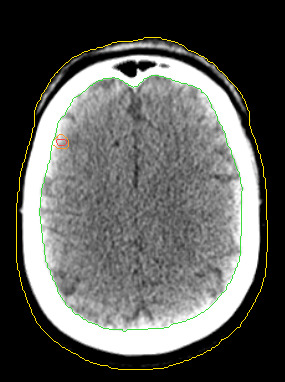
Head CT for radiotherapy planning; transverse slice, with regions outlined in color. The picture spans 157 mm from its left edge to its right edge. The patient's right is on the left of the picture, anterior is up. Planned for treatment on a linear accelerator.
- Red: the gross tumor volume (GTV) of a metastasis in the right frontal lobe.
- Orange: the planning target volume (PTV).
- Yellow: the external contour of the head.
- Green: the brain.